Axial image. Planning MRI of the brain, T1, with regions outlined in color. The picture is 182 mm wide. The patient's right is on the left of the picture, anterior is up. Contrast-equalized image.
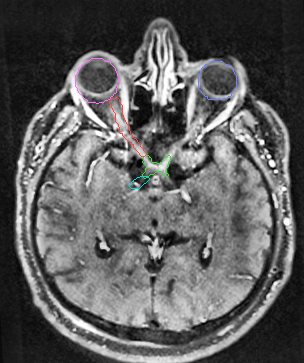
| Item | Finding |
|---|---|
| Green | the optic chiasm |
| Magenta | the right eye |
| Cyan | the right optic tract |
| Red | the right optic nerve |
| Blue | the left eye |